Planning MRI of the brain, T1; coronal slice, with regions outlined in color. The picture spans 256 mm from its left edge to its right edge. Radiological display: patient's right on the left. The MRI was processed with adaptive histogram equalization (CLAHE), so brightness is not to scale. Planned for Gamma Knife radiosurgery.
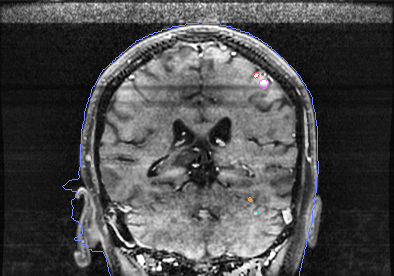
{"cyan": "the gross tumor volume (GTV) of a metastasis in the left cerebellar hemisphere", "magenta": "the gross tumor volume (GTV) of a metastasis in the left frontoparietal region", "red": "the gross tumor volume (GTV) of a metastasis in the left frontal lobe", "orange": "the gross tumor volume (GTV) of a metastasis on the left", "blue": "the external contour of the head"}